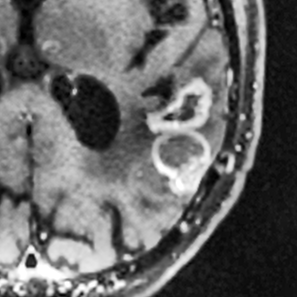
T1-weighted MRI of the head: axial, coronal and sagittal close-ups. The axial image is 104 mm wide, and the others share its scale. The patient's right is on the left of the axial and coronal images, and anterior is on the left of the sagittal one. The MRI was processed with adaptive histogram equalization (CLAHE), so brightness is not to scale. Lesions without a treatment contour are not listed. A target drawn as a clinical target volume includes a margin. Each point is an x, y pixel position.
Axial: 14 mm across and 16 mm from front to back.
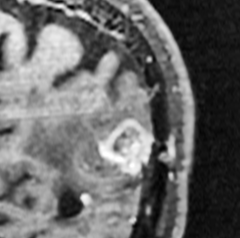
Coronal: 14 mm wide and 8 mm high (largest piece), (129, 165); (138, 143).
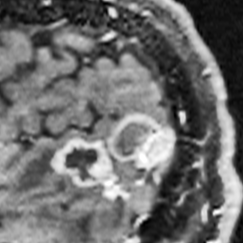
Sagittal: 15 mm from front to back and 8 mm high (largest piece).
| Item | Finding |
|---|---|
| Target | metastasis in the left parietal lobe, 16 x 16 x 15 mm, 1.6 mL |